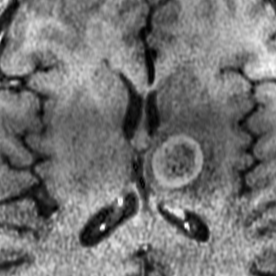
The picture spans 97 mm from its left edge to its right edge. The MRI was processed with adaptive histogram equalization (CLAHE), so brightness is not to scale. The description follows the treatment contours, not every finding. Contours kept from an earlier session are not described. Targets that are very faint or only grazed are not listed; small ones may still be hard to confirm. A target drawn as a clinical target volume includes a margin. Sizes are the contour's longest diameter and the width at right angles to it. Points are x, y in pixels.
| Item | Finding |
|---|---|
| Study | Axial image, close-up. Planning MRI of the brain |
| Target | metastasis in the left thalamus, 19 x 18 mm, (178, 162) |